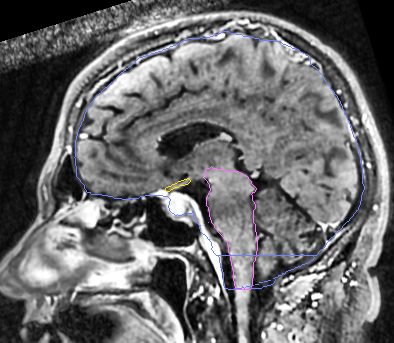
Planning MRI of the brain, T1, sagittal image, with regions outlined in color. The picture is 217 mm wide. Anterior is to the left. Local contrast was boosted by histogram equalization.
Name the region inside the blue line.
The brain.
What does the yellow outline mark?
The optic chiasm.
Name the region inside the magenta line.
The brainstem.